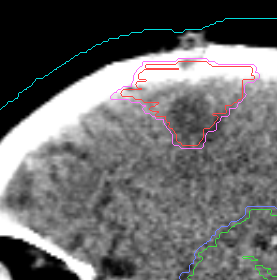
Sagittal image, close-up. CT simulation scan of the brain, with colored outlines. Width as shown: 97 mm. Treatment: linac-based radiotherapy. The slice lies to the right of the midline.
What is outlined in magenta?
The planning target volume (PTV).
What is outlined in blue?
The planning target volume (PTV).
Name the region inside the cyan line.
The external contour of the head.
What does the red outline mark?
The target contour of a resection cavity in the right frontal region.
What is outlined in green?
The target contour of a resection cavity in the right temporal region.